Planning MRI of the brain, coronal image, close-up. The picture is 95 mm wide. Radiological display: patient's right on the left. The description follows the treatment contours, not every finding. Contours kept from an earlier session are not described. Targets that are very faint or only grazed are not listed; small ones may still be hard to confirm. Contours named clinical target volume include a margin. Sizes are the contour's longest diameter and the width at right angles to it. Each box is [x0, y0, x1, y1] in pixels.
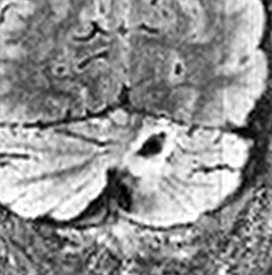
- A resection cavity in the left posterior fossa measures 27 x 19 mm; position: box [129, 113, 186, 182].